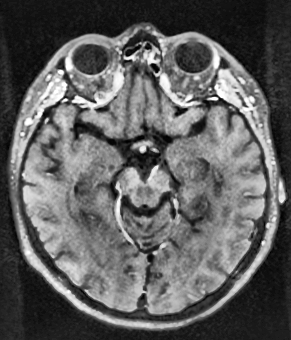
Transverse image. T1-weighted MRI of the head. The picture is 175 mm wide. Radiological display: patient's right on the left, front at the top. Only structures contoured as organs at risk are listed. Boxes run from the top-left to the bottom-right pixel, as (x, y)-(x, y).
Right eye: box (73, 40)-(113, 79). Left eye: box (173, 37)-(215, 78). Left lens: box (187, 46)-(199, 50). The brainstem is at box (118, 167)-(171, 210). Position of the optic chiasm: box (131, 142)-(152, 150).